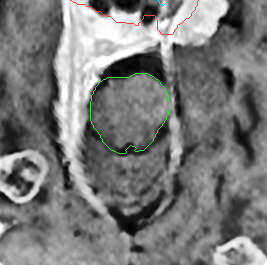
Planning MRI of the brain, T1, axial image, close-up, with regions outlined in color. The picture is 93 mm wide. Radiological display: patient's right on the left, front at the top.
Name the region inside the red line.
The brain.
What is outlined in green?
The brainstem.
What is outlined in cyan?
The optic chiasm.